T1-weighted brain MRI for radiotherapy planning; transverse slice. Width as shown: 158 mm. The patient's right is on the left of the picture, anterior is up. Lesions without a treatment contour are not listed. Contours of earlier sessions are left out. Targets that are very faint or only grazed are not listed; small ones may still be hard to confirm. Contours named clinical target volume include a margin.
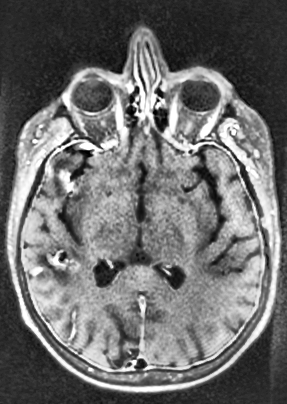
Findings: In the right temporal lobe, a metastasis of 19 x 12 mm. A metastasis of 15 x 8 mm lies in the right temporal lobe.
Impression: 2 targets described on this slice.